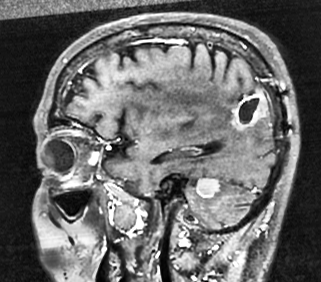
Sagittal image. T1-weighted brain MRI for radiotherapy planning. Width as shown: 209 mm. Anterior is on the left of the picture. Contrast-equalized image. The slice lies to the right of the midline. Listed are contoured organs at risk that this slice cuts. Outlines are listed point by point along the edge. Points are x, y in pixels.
Position of the right lens: outline 47,152 51,152 52,156 51,164 48,164 46,160. Right eye: outline 55,137 70,141 77,151 74,167 63,174 45,171 38,161 42,144.